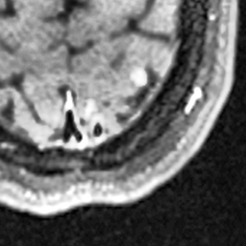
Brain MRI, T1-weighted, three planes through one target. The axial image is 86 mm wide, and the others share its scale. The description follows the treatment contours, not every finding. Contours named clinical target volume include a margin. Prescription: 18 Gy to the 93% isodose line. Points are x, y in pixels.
Axial: 4 mm across and 6 mm from front to back, (90, 108).
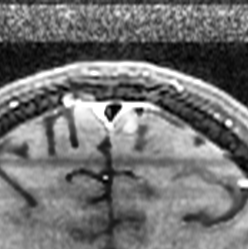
Coronal: 4 mm wide and 6 mm high, (130, 126).
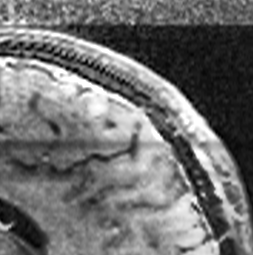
Sagittal: 6 mm from front to back and 6 mm high, (97, 108).
{"target": "metastasis in the left frontoparietal region, 4 x 6 x 6 mm, 0.07 mL"}